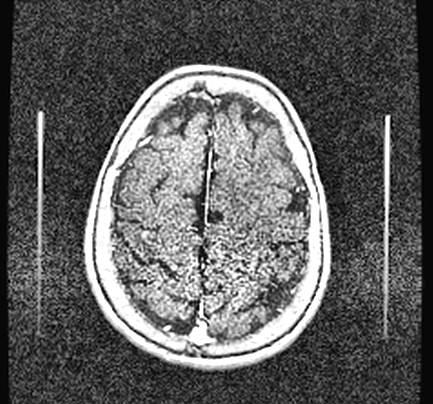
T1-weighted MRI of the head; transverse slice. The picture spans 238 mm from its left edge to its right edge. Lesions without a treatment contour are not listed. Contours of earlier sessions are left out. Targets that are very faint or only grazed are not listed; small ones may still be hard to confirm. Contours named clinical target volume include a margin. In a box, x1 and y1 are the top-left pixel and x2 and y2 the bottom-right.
A metastasis on the right measures 6 x 5 mm; position: box x1=140 y1=230 x2=150 y2=240.